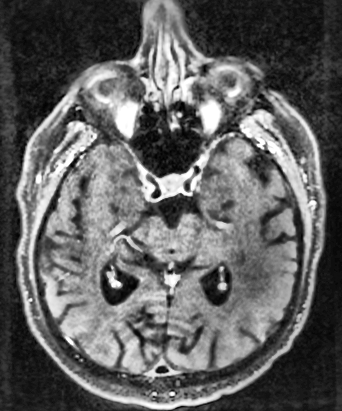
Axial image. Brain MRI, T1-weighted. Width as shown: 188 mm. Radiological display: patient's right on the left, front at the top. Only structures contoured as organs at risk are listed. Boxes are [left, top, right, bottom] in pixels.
Findings: The brainstem is at box [126, 211, 220, 259].